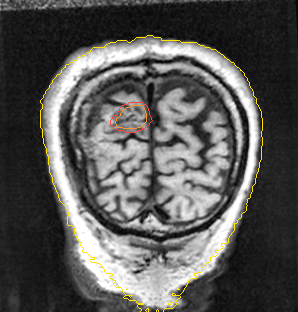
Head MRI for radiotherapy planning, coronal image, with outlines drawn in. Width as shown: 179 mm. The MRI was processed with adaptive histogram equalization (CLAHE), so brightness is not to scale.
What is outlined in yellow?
The external contour of the head.
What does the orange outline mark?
The gross tumor volume (GTV) of a metastasis in the right parieto-occipital region.
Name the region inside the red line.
The planning target volume (PTV).